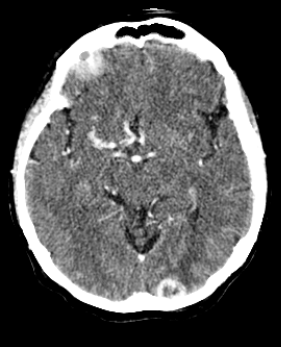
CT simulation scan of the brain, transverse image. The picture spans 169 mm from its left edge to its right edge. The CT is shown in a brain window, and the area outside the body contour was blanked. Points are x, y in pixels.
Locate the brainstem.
(119, 175)